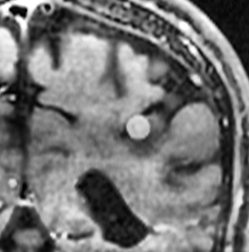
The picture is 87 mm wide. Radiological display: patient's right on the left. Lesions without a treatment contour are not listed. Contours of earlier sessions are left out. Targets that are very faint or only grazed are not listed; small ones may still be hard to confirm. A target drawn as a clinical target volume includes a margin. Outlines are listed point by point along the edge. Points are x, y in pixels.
{"study": "T1-weighted brain MRI for radiotherapy planning, coronal image, close-up", "target 1": "metastasis in the right occipital lobe, 2 mm, outline (12, 180) (15, 181) (15, 185) (11, 185)", "target 2": "metastasis in the left parietal lobe, 9 mm, outline (134, 116) (144, 116) (148, 119) (152, 125) (150, 136) (144, 139) (130, 136) (126, 127)"}